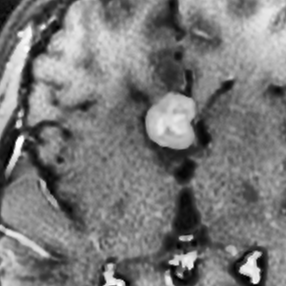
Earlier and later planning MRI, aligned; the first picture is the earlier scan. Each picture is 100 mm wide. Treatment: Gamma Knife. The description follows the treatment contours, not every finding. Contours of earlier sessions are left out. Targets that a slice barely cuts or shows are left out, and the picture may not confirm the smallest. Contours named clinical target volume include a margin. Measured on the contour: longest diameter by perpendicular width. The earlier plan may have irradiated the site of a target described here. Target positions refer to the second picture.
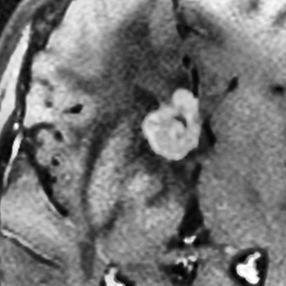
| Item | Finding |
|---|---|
| Target 1 | outlined again, in or next to the ventricles, 25 x 21 mm; 3.9 mL earlier, 4.9 mL now |